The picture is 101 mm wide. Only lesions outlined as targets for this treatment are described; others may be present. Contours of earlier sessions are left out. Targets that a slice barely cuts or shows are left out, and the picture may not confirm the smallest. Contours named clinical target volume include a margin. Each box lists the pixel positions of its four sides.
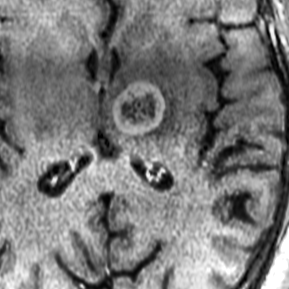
Planning MRI of the brain, axial image, close-up. There is a metastasis in the left thalamus, 19 x 18 mm, at box left=116, top=83, right=166, bottom=135.